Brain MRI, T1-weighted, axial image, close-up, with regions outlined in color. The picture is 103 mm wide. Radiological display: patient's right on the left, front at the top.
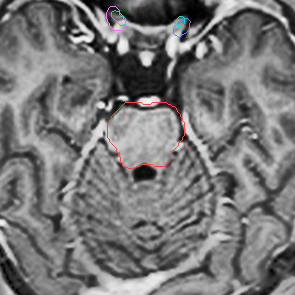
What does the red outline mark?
The brainstem.
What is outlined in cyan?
The optic apparatus.
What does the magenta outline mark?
The right optic nerve.
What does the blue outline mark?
The left optic nerve.